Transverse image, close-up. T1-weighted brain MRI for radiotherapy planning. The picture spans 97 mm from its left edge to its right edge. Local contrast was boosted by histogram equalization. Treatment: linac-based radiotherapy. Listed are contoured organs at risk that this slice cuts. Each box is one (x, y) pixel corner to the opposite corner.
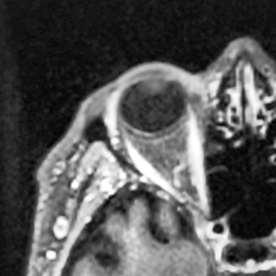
Right eye: box (113, 66) to (190, 137). Right lens: box (144, 80) to (163, 90).